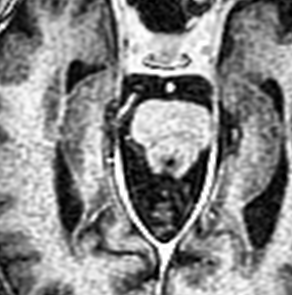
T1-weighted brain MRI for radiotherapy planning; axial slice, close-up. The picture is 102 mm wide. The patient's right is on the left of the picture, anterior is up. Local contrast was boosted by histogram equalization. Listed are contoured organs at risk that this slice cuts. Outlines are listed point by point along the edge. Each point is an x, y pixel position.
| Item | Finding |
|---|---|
| Brainstem | outline 144,99 185,99 210,117 210,142 179,176 156,172 133,139 133,110 |